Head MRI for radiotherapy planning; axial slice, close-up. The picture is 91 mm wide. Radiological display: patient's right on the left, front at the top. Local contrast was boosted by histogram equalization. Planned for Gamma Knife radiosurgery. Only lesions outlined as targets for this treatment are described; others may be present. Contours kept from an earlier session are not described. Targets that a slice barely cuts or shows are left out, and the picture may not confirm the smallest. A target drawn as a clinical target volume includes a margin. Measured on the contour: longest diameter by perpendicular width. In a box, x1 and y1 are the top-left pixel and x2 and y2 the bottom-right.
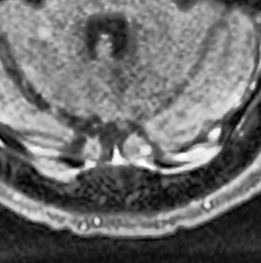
{"target": "metastasis in the left posterior fossa, 5 mm, box x1=141 y1=146 x2=153 y2=156"}